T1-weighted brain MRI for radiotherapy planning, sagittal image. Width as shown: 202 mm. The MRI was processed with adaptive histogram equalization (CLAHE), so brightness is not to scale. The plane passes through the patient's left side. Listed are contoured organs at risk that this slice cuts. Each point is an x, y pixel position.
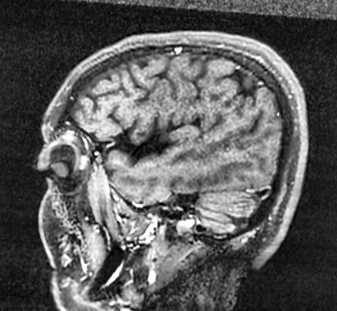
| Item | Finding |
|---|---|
| Left eye | (60, 156) |